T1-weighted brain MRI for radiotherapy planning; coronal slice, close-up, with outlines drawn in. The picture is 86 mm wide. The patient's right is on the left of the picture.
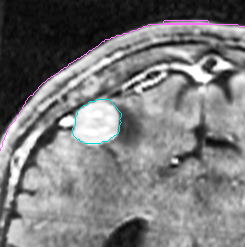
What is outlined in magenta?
The external contour of the head.
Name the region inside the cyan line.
The gross tumor volume (GTV) of a metastasis in the right parietal lobe.